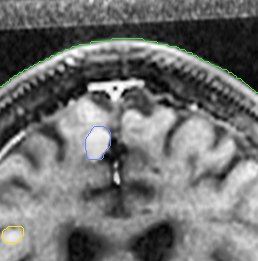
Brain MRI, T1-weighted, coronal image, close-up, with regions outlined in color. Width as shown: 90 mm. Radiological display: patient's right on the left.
{"blue": "the gross tumor volume (GTV) of a metastasis in the right frontal lobe", "yellow": "the gross tumor volume (GTV) of a metastasis in the right frontal lobe", "green": "the external contour of the head"}